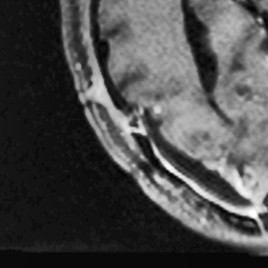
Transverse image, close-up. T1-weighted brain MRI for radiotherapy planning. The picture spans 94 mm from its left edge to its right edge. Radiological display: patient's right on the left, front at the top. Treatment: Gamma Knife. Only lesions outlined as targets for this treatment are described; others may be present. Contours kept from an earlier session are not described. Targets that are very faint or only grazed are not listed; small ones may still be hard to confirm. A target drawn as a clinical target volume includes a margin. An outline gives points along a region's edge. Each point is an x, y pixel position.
Findings: There is a metastasis in the right temporo-occipital region, 3 mm, at outline (156, 104) (161, 107) (161, 113) (153, 112).
Impression: Metastasis in the right temporo-occipital region.